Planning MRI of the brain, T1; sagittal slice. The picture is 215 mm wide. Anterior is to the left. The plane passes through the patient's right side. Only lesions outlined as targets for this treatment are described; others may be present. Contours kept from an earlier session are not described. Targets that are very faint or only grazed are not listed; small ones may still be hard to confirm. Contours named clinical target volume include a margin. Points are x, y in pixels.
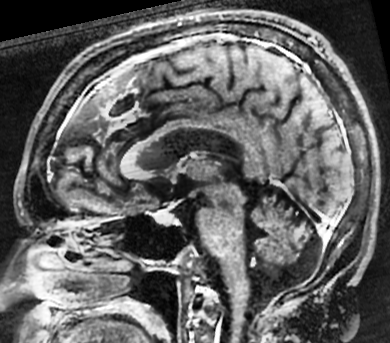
- A metastasis in the cerebellar vermis measures 10 x 5 mm; position: (298, 233).